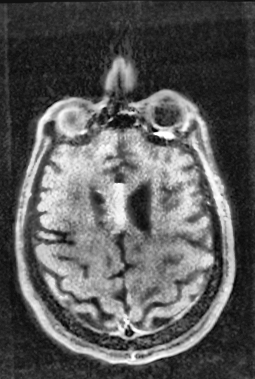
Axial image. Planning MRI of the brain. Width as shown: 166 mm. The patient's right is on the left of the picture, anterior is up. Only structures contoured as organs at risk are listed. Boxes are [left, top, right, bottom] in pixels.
{"left lens": "box [160, 103, 172, 111]", "right eye": "box [60, 104, 84, 127]", "left eye": "box [151, 98, 182, 131]"}